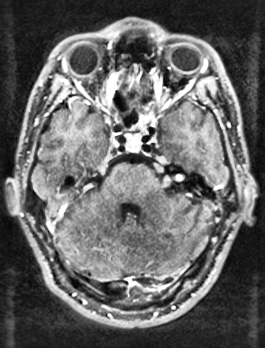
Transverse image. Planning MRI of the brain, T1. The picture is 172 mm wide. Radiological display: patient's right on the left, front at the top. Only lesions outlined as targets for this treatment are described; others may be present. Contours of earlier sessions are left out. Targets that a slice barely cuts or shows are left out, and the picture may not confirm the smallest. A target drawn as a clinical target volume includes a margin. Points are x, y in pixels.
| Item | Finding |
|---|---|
| Target | tumor in the region of the left internal auditory canal and cerebellopontine angle, 14 x 7 mm, (166, 180) |